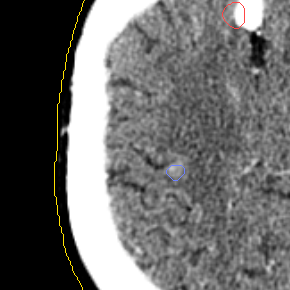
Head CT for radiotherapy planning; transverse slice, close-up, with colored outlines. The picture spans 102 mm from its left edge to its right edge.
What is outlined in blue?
The gross tumor volume (GTV) of a metastasis in the right precentral gyrus.
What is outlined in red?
The prescription isodose surface of an earlier Gamma Knife session (20 Gy, 50% line).
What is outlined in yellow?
The external contour of the head.